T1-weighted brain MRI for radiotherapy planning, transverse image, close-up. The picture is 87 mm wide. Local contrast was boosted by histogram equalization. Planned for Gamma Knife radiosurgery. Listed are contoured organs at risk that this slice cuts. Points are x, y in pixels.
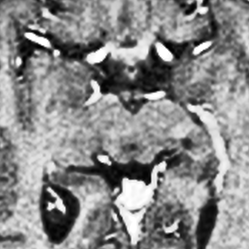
Position of the optic chiasm: (114, 53). Position of the brainstem: (114, 127).